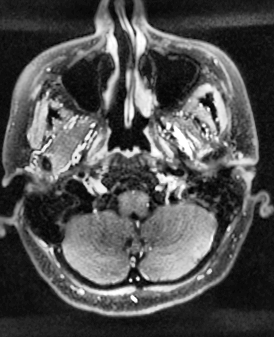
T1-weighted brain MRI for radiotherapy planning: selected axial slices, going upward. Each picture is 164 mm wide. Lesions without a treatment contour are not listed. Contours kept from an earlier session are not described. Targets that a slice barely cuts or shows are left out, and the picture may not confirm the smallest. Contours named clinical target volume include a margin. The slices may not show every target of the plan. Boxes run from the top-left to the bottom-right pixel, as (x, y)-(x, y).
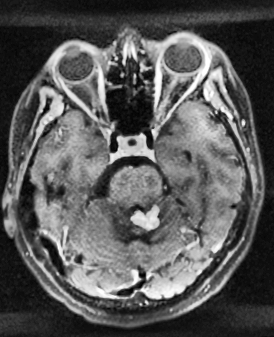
There is a metastasis in the left cerebellar hemisphere, 18 x 15 mm, at box (131, 206)-(159, 229). A metastasis on the left, 4 mm: box (181, 228)-(187, 233).
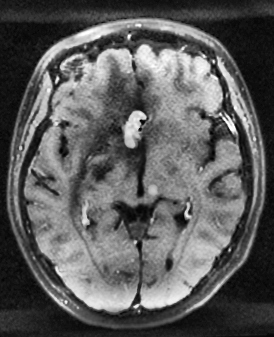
A metastasis of 23 x 12 mm lies in or next to the ventricles. A metastasis of 6 mm lies on the left.
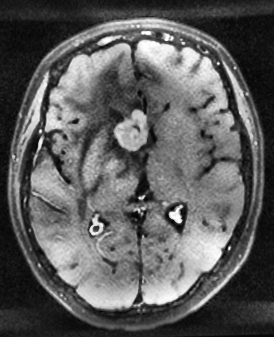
A metastasis of 25 x 21 mm lies in or next to the ventricles.
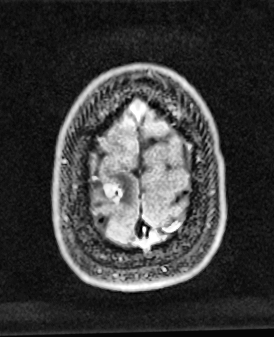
A metastasis in the right frontal lobe measures 15 x 10 mm; position: box (103, 183)-(123, 205).
- Largest target on these slices: metastasis in or next to the ventricles, 4.9 mL.